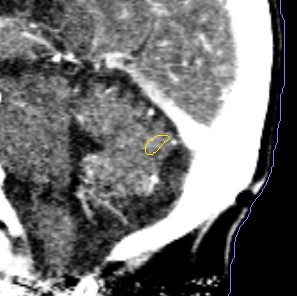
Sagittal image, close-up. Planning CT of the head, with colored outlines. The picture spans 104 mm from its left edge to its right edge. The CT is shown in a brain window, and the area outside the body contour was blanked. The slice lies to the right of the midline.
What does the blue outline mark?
The external contour of the head.
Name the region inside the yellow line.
The gross tumor volume (GTV) of a metastasis in the cerebellar vermis.